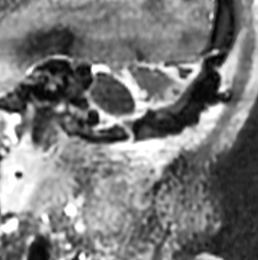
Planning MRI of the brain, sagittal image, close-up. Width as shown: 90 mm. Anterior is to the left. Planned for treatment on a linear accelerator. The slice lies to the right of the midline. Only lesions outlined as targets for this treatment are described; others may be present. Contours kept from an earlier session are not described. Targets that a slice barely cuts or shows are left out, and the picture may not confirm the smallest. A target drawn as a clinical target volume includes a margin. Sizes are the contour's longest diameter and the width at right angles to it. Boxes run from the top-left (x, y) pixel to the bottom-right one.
There is a clinical target volume around a surgical cavity in the right cerebellar hemisphere, 35 x 24 mm, at box (83, 62) to (183, 128).